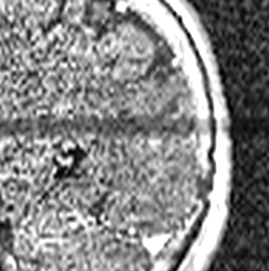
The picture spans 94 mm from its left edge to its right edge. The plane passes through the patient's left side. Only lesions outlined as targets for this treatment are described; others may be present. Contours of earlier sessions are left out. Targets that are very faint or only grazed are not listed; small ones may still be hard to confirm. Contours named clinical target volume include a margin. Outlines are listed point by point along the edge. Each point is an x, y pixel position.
{"study": "Sagittal image, close-up. Brain MRI, T1-weighted", "target": "metastasis on the left, 5 mm, outline (152, 134) (163, 137) (154, 150) (147, 144)"}